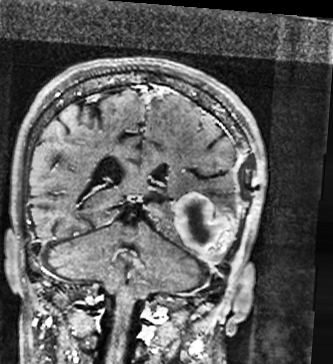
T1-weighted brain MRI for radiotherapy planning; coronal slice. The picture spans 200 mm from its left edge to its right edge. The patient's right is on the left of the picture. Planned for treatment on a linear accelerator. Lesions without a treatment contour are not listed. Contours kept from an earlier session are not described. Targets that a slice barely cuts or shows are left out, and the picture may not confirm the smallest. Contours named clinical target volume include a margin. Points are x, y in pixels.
Findings: A clinical target volume in the left temporal lobe measures 45 x 39 mm; position: (211, 233).
Impression: Clinical target volume in the left temporal lobe.